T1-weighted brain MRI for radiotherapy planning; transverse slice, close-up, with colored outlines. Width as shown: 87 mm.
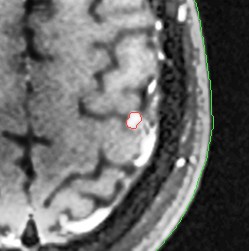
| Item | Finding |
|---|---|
| Red | the gross tumor volume (GTV) of a metastasis in the left frontal lobe |
| Green | the external contour of the head |